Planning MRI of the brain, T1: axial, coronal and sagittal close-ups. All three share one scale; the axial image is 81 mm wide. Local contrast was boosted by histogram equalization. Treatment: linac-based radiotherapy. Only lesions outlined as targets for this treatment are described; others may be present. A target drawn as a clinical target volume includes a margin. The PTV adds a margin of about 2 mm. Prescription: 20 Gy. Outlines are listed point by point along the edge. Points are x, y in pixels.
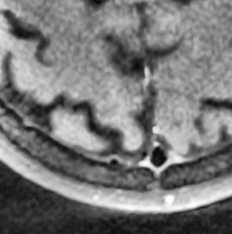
Axial: 2 mm across and 2 mm from front to back, outline 153,126 158,126 159,127 159,132 153,133 152,132 152,127.
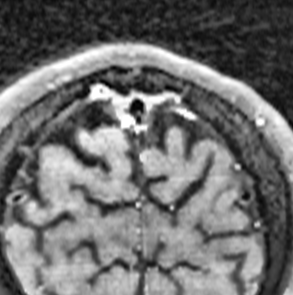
Coronal: 2 mm wide and 3 mm high, outline 140,153 145,153 146,155 146,161 145,162 140,162 139,161 139,154.
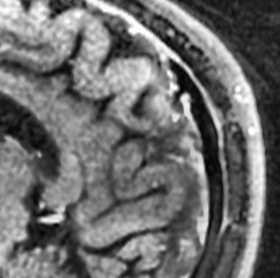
Sagittal: 2 mm from front to back and 3 mm high.
The metastasis in the left paracentral lobule measures 2 mm from side to side, 2 mm from front to back and 3 mm in height, with a volume of 0.015 mL.